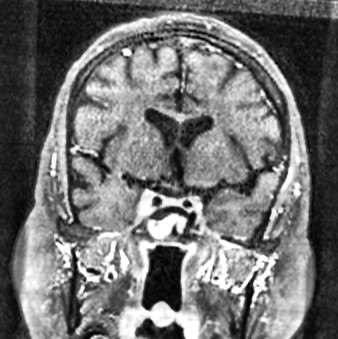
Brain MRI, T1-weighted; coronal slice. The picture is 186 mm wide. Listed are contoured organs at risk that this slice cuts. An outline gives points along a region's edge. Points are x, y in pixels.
Optic chiasm: outline 161,182 168,182 169,184 174,185 186,184 188,188 169,189 161,185. Position of the left optic nerve: outline 175,189 180,189 182,192 175,192.